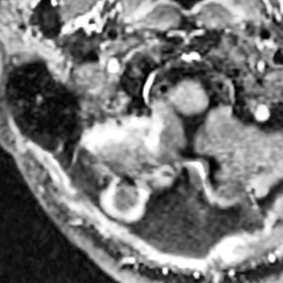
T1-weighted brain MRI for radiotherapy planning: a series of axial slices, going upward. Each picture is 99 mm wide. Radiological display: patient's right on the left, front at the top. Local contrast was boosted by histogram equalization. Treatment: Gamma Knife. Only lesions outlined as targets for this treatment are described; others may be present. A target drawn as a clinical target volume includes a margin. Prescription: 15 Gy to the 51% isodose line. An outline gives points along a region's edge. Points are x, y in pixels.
Axial: 13 mm across and 14 mm from front to back, outline 154,110 166,121 160,153 146,149 127,128 131,120 149,118.
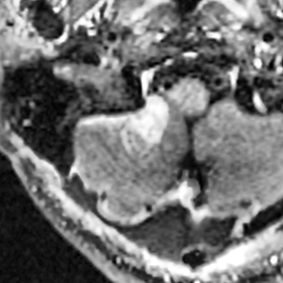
Axial: 14 mm across and 18 mm from front to back.
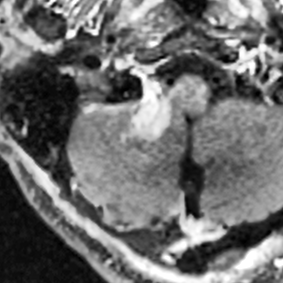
Axial: 14 mm across and 21 mm from front to back, outline 149,78 159,82 174,106 170,129 157,141 140,139 132,124.
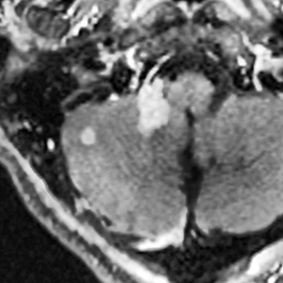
Axial: 12 mm across and 20 mm from front to back.
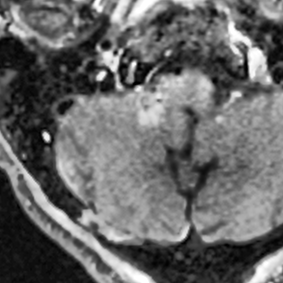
Axial: 9 mm across and 10 mm from front to back, outline 147,99 158,99 162,106 164,116 158,127 146,127 138,116 138,107.
{"target": "resection cavity in the right posterior fossa, 16 x 26 x 16 mm, 2.1 mL"}